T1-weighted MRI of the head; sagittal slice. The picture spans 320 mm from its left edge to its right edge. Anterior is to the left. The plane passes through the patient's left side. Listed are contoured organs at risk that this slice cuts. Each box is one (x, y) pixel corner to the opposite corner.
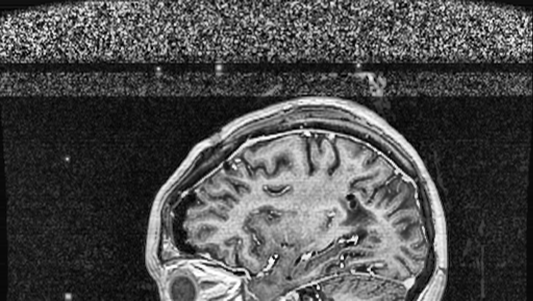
Findings: The left optic nerve is at box (209, 283) to (221, 288).